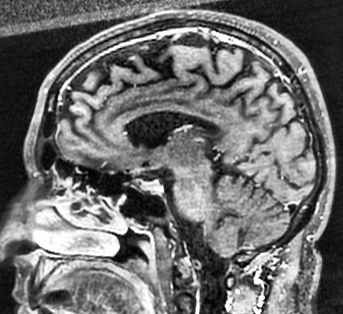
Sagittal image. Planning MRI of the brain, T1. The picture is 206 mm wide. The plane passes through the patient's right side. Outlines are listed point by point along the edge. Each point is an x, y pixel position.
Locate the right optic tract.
outline 154,166 159,166 159,168 158,168 156,170 152,170 152,168 153,168
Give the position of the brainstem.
outline 203,166 208,166 214,182 214,207 204,218 214,219 217,224 211,236 201,231 201,223 183,218 174,201 174,171
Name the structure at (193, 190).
The brainstem.